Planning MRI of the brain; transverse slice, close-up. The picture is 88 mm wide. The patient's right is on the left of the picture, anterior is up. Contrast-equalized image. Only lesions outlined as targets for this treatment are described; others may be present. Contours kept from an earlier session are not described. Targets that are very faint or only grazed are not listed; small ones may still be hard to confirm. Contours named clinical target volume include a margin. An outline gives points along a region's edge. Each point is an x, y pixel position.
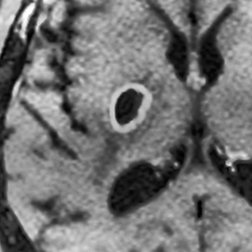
- A metastasis in the right deep gray matter region, 19 x 14 mm: outline (130, 85) (149, 92) (149, 111) (133, 133) (115, 135) (107, 121) (109, 102).